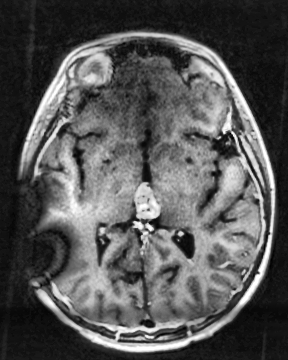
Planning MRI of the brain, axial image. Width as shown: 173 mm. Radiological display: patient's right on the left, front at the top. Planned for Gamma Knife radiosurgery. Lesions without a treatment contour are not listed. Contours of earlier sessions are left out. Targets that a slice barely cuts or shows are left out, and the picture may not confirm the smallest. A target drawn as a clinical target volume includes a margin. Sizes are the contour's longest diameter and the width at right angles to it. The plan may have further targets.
There is a tumor in or next to the ventricles, 25 x 15 mm.
{"targets": "1", "target": "tumor in or next to the ventricles, 16 x 25 x 19 mm, 3.1 mL"}